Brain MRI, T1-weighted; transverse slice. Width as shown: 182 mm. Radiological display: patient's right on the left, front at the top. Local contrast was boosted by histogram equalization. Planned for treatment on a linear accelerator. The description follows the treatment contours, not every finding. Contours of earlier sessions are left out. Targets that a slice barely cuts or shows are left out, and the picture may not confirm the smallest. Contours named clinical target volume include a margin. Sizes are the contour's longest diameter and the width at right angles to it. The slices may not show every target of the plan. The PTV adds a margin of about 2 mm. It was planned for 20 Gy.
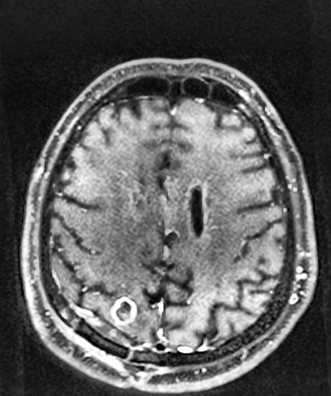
A metastasis of 6 mm lies in or next to the ventricles.
- One target was outlined.
- Target: a metastasis in or next to the ventricles, 5 x 4 x 4 mm (transverse, anteroposterior, craniocaudal), 0.04 mL.